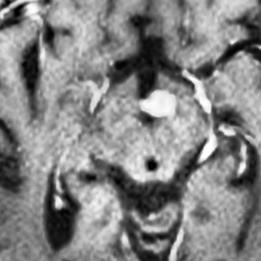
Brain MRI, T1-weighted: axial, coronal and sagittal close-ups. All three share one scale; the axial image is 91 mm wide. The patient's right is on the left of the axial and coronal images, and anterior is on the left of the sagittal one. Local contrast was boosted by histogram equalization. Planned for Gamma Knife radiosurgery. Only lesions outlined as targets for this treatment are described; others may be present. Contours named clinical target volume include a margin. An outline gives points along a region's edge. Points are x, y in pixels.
Axial: 13 mm across and 9 mm from front to back.
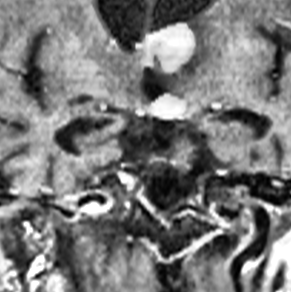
Coronal: 13 mm wide and 9 mm high, outline 161,93 171,93 187,99 187,108 179,119 162,119 150,113 150,102.
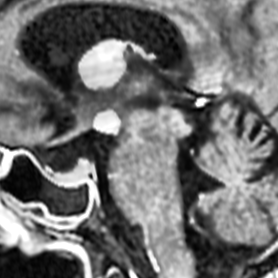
Sagittal: 10 mm from front to back and 9 mm high.
{"target": "tumor on the left, 13 x 10 x 9 mm, 0.52 mL"}